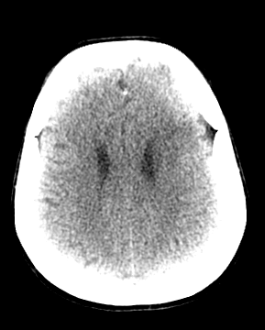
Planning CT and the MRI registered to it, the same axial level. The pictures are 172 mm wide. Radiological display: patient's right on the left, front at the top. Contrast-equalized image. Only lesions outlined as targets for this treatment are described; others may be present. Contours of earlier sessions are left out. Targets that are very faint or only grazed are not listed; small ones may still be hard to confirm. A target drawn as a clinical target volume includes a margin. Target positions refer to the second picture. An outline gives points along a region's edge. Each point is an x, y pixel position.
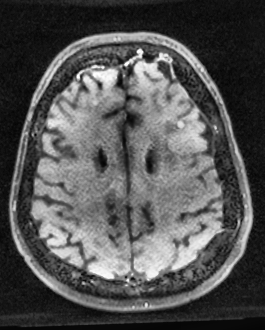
- A metastasis in the right frontal lobe, 4 mm: outline 93,103 97,103 97,107 92,107.
- A metastasis in the left frontal lobe, 2 mm: outline 179,125 182,125 182,127 179,127.